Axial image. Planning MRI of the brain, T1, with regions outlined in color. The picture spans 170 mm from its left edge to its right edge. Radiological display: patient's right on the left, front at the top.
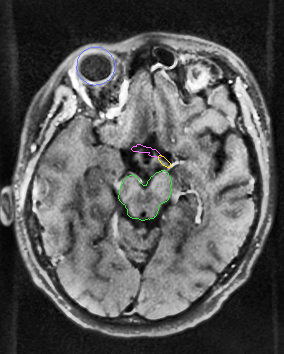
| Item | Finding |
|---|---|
| Green | the brainstem |
| Magenta | the optic chiasm |
| Blue | the right eye |
| Yellow | the left optic tract |